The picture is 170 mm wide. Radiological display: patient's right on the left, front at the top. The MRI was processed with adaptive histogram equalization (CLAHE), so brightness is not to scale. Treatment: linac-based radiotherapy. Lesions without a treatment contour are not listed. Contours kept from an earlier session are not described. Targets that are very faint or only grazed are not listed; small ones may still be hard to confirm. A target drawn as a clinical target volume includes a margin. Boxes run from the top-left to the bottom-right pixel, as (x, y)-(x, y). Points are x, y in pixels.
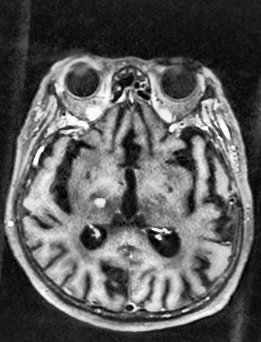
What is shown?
Transverse image. Brain MRI, T1-weighted.
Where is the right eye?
box (63, 61)-(104, 101)
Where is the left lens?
box (173, 66)-(186, 74)
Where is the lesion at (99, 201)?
In the right internal capsule, a metastasis of 9 x 7 mm.